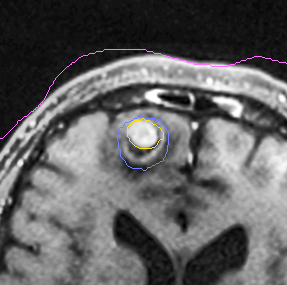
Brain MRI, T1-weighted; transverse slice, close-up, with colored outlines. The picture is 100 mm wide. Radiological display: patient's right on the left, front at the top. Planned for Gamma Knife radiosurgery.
- Yellow: the gross tumor volume (GTV) of a metastasis in the right frontal lobe.
- Blue: the clinical target volume (CTV).
- Magenta: the external contour of the head.